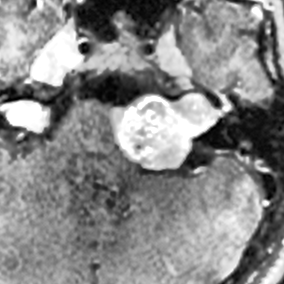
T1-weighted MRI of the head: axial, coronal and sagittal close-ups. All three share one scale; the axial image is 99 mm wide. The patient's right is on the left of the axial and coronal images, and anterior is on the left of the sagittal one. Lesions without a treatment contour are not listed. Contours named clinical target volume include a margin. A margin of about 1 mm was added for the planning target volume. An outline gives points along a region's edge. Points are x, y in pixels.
Axial: 39 mm across and 27 mm from front to back.
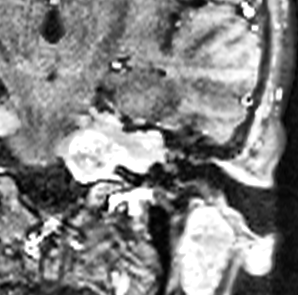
Coronal: 38 mm wide and 27 mm high, outline 97,110 119,116 128,130 158,133 165,147 136,188 107,179 83,185 56,156 79,120, leaving out outline 121,168 128,168 133,173 133,176 131,176 128,179 122,179 116,176 115,172.
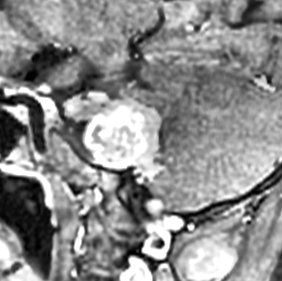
Sagittal: 35 mm from front to back and 32 mm high, outline 90,93 154,112 152,155 161,167 153,185 132,176 130,168 108,171 87,158 79,144 84,126 63,119 60,102 63,96.
{"target": "tumor on the left, 39 x 36 x 34 mm, 13.2 mL", "nearby organ at risk": "brainstem, touching"}